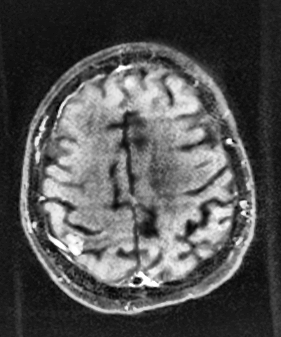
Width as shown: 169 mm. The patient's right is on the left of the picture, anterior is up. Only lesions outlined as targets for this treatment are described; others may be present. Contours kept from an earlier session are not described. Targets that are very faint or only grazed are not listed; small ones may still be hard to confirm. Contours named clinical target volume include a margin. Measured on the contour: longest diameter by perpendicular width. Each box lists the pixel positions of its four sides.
- Brain MRI, T1-weighted; axial slice.
- There is a metastasis in the right postcentral gyrus, 14 x 10 mm, at box left=68, top=235, right=83, bottom=255.